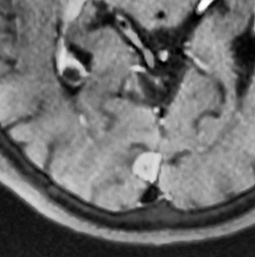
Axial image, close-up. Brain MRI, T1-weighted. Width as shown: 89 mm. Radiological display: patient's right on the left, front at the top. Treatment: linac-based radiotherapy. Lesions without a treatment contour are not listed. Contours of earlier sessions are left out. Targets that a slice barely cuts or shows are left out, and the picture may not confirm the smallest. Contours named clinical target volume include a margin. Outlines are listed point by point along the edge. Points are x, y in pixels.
- There is a metastasis in the right occipital lobe, 11 mm, at outline 146,151 161,156 157,163 154,181 146,181 133,170 137,156.